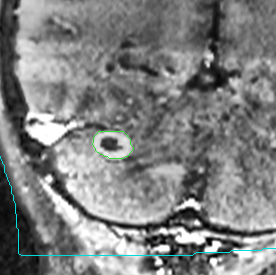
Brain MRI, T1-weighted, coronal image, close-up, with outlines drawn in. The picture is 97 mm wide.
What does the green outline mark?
The gross tumor volume (GTV) of a metastasis in the right cerebellar hemisphere.
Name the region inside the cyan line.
The external contour of the head.